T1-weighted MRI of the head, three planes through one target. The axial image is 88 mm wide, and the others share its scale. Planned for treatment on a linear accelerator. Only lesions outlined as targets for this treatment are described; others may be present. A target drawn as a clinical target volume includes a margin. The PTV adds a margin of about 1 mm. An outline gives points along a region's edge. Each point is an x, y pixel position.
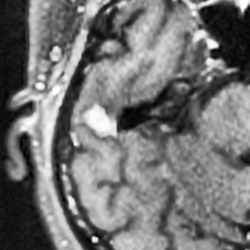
Axial: 13 mm across and 12 mm from front to back, outline 86,101 94,104 106,104 111,111 116,132 100,135 92,132 83,123 78,123 78,104 83,104.
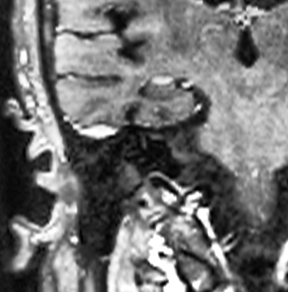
Coronal: 13 mm wide and 5 mm high.
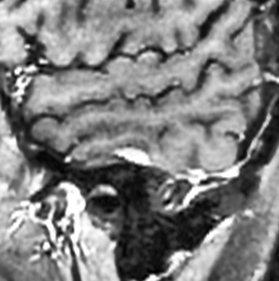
Sagittal: 11 mm from front to back and 6 mm high, outline 114,145 134,145 143,152 144,162 135,162 133,159 115,154 113,152.
- The metastasis in the right temporo-occipital region measures 13 mm from side to side, 13 mm from front to back and 6 mm in height, with a volume of 0.37 mL.